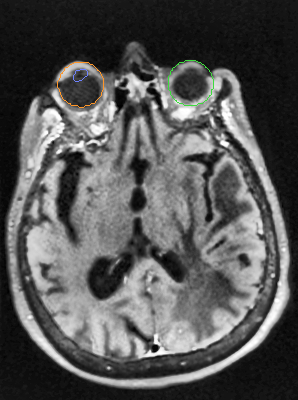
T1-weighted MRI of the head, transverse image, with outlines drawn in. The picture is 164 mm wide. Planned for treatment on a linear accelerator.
- Orange: the right eye.
- Blue: the right lens.
- Green: the left eye.